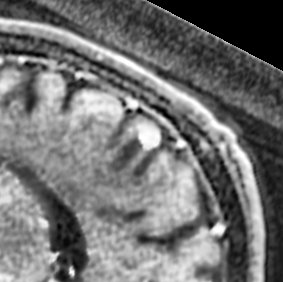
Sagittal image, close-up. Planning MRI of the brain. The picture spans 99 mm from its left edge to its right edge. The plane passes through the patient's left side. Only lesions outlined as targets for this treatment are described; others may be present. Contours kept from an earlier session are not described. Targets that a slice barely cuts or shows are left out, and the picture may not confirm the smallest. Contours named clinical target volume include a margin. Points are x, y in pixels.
Findings: A metastasis in the left frontal lobe, 10 mm: (150, 138).
Impression: Metastasis in the left frontal lobe.